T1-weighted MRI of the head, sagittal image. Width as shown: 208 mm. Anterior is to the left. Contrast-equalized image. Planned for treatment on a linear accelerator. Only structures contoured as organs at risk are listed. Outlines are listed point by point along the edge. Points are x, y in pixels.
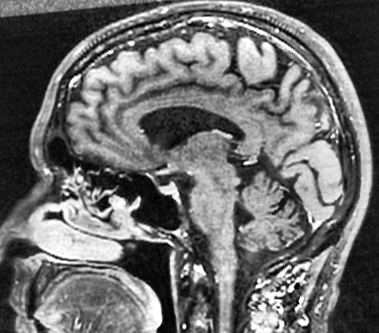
Position of the brainstem: outline 212,170 235,170 240,179 239,203 231,212 236,259 231,273 217,273 211,266 207,237 193,223 187,201 192,174. Position of the optic chiasm: outline 163,169 168,169 171,171 169,174 154,174 157,170.